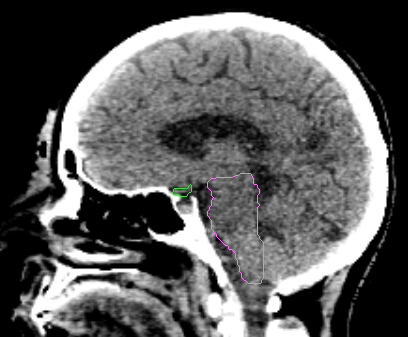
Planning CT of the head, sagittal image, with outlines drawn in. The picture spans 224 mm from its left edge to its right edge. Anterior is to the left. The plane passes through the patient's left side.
{"green": "the optic chiasm", "magenta": "the brainstem"}